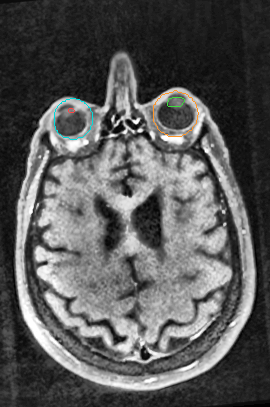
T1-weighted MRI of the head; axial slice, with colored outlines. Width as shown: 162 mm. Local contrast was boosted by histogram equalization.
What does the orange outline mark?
The left eye.
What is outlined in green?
The left lens.
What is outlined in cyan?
The right eye.
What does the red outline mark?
The right lens.